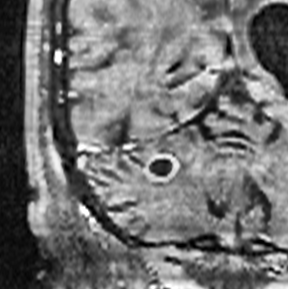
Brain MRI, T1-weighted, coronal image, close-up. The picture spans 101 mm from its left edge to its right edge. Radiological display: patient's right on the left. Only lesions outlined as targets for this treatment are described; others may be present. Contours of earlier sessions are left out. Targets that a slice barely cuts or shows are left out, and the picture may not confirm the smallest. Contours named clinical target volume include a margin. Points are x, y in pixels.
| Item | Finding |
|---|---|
| Target | metastasis in the right cerebellar hemisphere, 14 x 12 mm, (162, 165) |